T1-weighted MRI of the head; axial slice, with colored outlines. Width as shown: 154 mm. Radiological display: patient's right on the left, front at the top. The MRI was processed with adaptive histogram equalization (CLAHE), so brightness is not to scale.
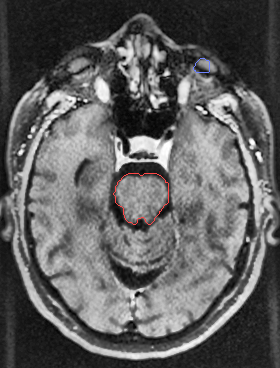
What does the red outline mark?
The brainstem.
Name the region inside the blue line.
The left eye.